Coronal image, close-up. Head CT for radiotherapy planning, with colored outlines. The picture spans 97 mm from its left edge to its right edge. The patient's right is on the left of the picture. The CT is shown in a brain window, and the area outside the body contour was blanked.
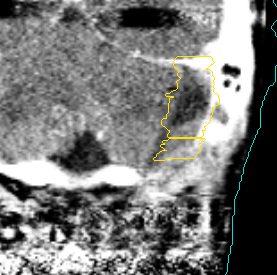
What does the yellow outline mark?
The target contour of a surgical cavity in the left cerebellar hemisphere.
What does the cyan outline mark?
The external contour of the head.